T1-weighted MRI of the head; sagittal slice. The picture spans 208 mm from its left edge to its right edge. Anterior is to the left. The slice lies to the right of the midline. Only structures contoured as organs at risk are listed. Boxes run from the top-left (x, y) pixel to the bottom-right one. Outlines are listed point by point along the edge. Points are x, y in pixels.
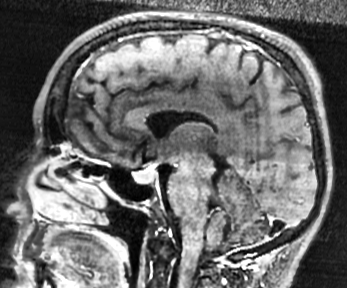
- Brainstem: box (168, 154) to (218, 247).
- Optic chiasm: outline 148,162 155,162 155,164 149,166 147,168 148,170 146,169 142,169 141,168 141,166 145,165.